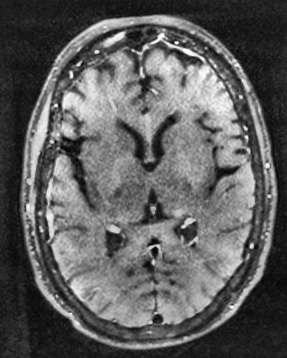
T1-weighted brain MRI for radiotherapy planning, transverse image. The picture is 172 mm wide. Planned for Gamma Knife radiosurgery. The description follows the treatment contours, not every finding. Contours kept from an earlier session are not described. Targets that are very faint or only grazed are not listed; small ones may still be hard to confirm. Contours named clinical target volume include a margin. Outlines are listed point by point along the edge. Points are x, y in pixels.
A metastasis in the left thalamus measures 4 mm; position: outline 176,210 181,211 181,216 175,215.